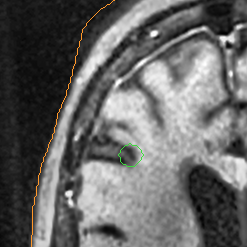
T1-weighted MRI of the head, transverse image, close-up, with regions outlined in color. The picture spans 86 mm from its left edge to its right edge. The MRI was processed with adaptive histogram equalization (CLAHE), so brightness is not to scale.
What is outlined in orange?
The external contour of the head.
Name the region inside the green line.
The prescription isodose surface of an earlier Gamma Knife session (20 Gy, 50% line).